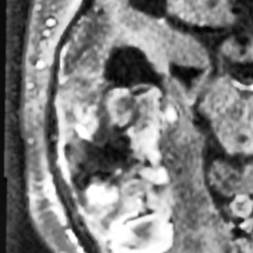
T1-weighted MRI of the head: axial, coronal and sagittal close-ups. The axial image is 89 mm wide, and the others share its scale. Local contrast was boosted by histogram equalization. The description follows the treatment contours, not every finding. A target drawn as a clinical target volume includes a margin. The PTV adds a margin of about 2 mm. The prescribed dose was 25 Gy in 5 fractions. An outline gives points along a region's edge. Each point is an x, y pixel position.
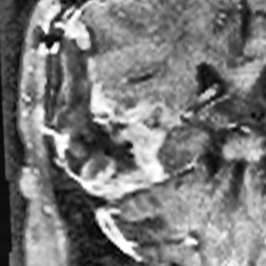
Coronal: 48 mm wide and 46 mm high, outline 60,65 96,67 100,79 113,80 103,88 113,96 166,99 167,111 184,117 159,148 166,179 98,196 68,173 55,135 47,133 55,120 51,91 59,89.
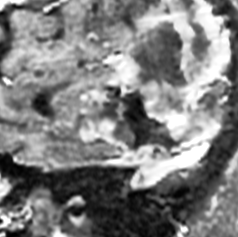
Sagittal: 63 mm from front to back and 46 mm high, outline 139,36 226,36 219,49 233,54 220,67 224,76 203,95 220,116 211,145 177,148 177,156 154,168 109,162 105,145 51,124 97,104 79,99 79,91 94,87 106,69 85,64 102,56 101,50 129,44 109,39.
- Target: a resection cavity in the right temporal region, 48 x 76 x 46 mm (transverse, anteroposterior, craniocaudal), 60.1 mL.
- It lies 6 mm from the brainstem.